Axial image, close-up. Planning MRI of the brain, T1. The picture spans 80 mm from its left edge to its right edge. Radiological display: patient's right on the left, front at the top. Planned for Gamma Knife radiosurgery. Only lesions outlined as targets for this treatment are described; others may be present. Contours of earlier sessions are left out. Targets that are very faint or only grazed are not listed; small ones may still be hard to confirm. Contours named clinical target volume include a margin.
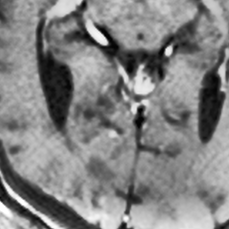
A metastasis in the right parieto-occipital region measures 3 mm.